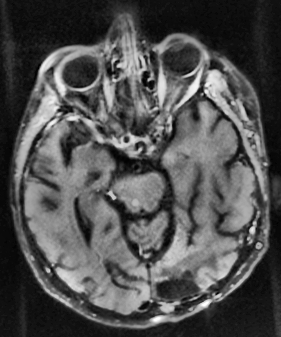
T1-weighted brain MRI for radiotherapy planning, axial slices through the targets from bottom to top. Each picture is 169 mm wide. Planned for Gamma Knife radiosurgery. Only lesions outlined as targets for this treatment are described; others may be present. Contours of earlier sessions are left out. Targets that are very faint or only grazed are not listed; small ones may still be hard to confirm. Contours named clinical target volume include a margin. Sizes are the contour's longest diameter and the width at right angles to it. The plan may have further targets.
A metastasis of 5 mm lies in the brainstem.
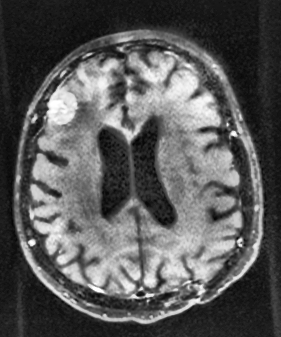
A metastasis in the right frontal lobe measures 25 x 17 mm.
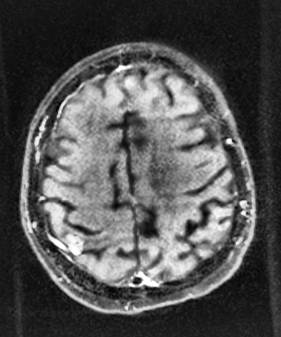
A metastasis in the right postcentral gyrus measures 14 x 10 mm.
Three targets were outlined, 5.5 mL in all. Largest target: metastasis in the right frontal lobe, 4.8 mL.